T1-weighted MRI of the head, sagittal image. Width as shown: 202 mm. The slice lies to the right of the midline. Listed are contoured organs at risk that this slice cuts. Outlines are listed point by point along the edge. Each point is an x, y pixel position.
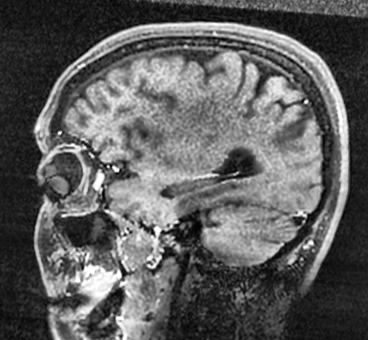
- Right lens: outline (52, 159) (57, 161) (57, 170) (55, 174) (50, 174) (48, 167).
- Position of the right eye: outline (63, 142) (79, 145) (93, 159) (92, 178) (71, 193) (53, 188) (43, 177) (45, 154).